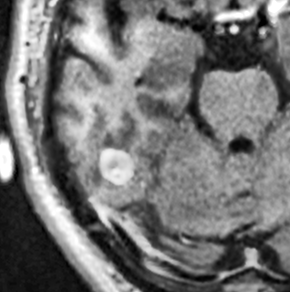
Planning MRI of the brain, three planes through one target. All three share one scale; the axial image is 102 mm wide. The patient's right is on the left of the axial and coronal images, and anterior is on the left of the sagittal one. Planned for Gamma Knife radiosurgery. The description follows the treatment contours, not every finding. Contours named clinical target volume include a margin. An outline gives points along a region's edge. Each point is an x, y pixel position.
Axial: 12 mm across and 12 mm from front to back, outline 105,149 119,149 130,155 134,170 124,184 105,178 101,170 101,154.
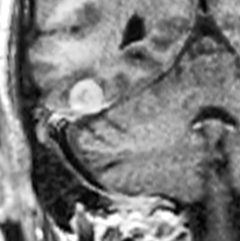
Coronal: 12 mm wide and 12 mm high, outline 86,81 92,81 101,89 102,105 105,107 99,113 78,115 71,106 71,94 77,85.
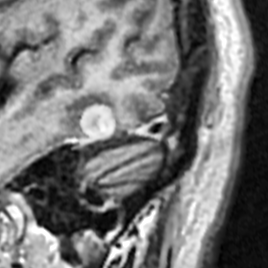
Sagittal: 12 mm from front to back and 13 mm high, outline 96,106 102,106 110,111 114,122 114,132 110,137 91,143 90,138 83,134 80,122 83,114.
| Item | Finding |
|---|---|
| Target | metastasis in the right deep temporal lobe, 12 x 12 x 13 mm, 0.86 mL |